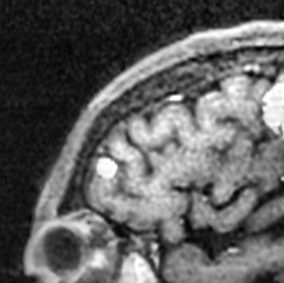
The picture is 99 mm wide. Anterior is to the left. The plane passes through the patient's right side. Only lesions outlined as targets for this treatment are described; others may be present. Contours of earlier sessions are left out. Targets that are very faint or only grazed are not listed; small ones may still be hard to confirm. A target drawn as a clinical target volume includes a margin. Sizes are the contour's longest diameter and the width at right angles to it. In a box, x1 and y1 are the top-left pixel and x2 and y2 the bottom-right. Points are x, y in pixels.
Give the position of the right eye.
box x1=31 y1=227 x2=84 y2=276
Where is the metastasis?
A metastasis in the right frontal lobe measures 8 mm; position: box x1=98 y1=159 x2=116 y2=179.
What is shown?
T1-weighted brain MRI for radiotherapy planning; sagittal slice, close-up.